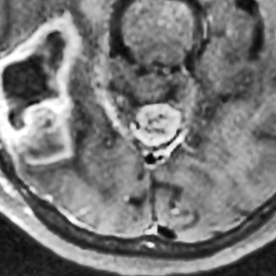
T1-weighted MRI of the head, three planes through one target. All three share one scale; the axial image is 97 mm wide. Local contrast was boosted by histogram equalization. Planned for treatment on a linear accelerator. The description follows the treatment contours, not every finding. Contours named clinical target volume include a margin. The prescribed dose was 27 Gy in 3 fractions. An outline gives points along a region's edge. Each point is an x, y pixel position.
Axial: 18 mm across and 15 mm from front to back, outline 152,105 167,105 182,117 175,138 159,148 146,148 129,132 140,111.
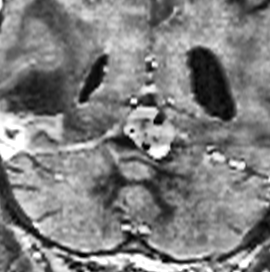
Coronal: 18 mm wide and 19 mm high, outline 137,105 155,105 154,117 169,119 175,130 168,152 159,159 139,148 124,129 126,117.
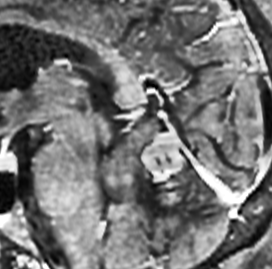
Sagittal: 16 mm from front to back and 20 mm high, outline 171,125 183,139 180,150 187,162 169,179 156,182 154,173 145,166 142,159 144,145 152,142.
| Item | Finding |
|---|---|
| Target | metastasis in the cerebellar vermis, 18 x 16 x 22 mm, 2.0 mL |